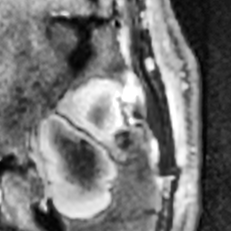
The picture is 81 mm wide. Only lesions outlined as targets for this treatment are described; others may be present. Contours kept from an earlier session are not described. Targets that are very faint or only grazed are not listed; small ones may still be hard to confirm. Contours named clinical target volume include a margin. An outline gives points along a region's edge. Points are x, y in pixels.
Transverse image, close-up. Planning MRI of the brain, T1. A clinical target volume in the left temporal lobe measures 50 x 34 mm; position: outline 94,80 125,83 146,96 121,148 112,200 79,217 53,197 39,126.